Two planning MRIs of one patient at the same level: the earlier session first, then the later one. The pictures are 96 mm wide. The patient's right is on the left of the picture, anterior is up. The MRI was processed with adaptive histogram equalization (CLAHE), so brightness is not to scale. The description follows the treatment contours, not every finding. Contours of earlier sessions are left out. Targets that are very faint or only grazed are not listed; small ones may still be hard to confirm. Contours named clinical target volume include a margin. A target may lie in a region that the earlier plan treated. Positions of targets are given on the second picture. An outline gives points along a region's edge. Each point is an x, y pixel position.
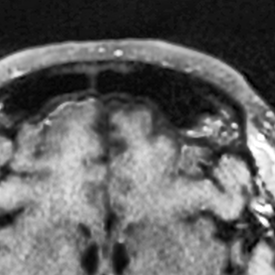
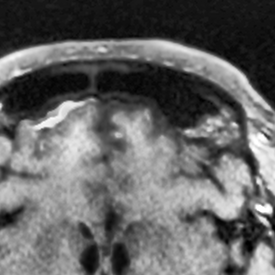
- On the later scan a metastasis in the right frontal lobe was outlined as a target, 22 x 8 mm, position outline 61,101 83,101 84,106 69,111 54,126 27,126 24,123 24,118 39,120; it was not a target in the earlier plan.